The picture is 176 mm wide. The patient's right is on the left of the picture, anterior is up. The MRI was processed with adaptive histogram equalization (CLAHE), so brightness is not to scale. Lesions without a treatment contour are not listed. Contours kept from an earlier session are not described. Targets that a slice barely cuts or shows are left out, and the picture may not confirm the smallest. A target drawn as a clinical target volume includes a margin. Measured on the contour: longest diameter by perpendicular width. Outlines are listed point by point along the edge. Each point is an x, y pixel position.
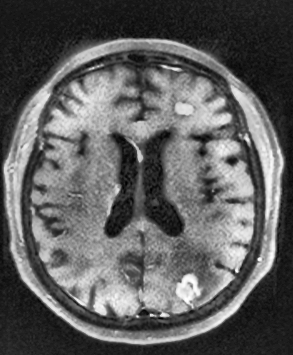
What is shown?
Transverse image. Brain MRI, T1-weighted.
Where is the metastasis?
A metastasis in the left frontal lobe measures 12 x 8 mm; position: outline 179,101 184,104 194,106 194,112 189,115 178,114 175,111 175,104.